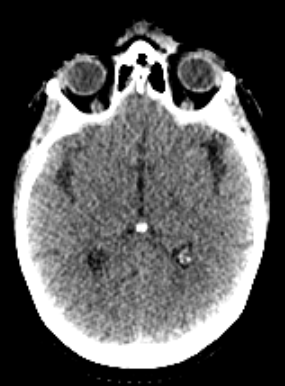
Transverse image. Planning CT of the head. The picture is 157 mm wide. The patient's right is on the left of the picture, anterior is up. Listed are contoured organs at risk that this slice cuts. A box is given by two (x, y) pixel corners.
- Left eye: box (180, 55)-(216, 93).
- The right eye is at box (66, 57)-(106, 97).